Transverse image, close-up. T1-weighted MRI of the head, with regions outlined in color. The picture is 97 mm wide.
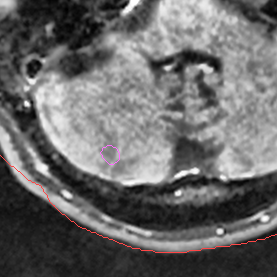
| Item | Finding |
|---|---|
| Magenta | the prescription isodose surface of an earlier Gamma Knife session (20 Gy, 50% line) |
| Red | the external contour of the head |